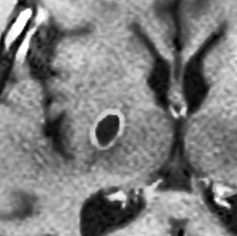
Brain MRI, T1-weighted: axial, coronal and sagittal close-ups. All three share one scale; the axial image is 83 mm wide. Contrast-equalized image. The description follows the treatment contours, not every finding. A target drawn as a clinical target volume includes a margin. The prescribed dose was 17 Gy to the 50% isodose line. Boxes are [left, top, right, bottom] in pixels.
Axial: 12 mm across and 16 mm from front to back, box [91, 106, 125, 152].
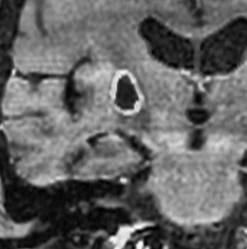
Coronal: 12 mm wide and 16 mm high.
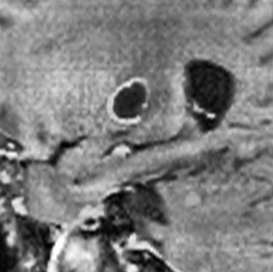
Sagittal: 16 mm from front to back and 17 mm high.
Findings: The metastasis in the right thalamus measures 13 mm from side to side, 17 mm from front to back and 17 mm in height, with a volume of 1.6 mL.